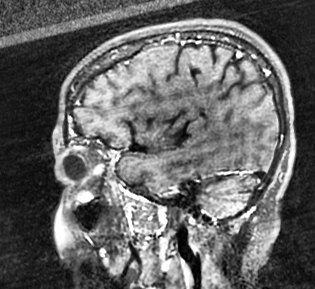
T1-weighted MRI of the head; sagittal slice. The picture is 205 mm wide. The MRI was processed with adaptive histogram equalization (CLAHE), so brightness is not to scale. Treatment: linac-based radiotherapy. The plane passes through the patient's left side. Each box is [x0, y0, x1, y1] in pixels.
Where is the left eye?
box [54, 150, 93, 189]